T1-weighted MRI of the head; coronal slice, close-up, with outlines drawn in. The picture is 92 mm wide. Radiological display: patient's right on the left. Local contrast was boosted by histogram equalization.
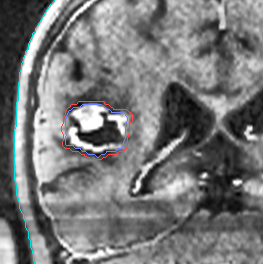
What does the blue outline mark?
The gross tumor volume (GTV) of a metastasis in the right temporal lobe.
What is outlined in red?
The planning target volume (PTV).
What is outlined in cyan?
The external contour of the head.